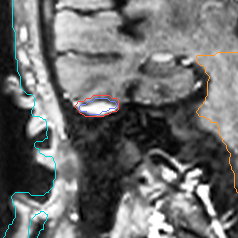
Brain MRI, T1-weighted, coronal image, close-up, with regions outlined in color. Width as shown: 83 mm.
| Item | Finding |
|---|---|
| Blue | the gross tumor volume (GTV) of a metastasis in the right temporo-occipital region |
| Red | the planning target volume (PTV) |
| Orange | the brainstem |
| Cyan | the external contour of the head |